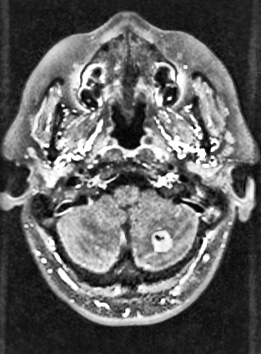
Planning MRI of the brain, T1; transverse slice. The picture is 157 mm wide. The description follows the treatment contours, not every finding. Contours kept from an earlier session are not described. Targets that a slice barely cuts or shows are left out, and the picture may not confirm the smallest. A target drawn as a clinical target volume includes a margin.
In the left cerebellar hemisphere, a metastasis of 17 x 14 mm.